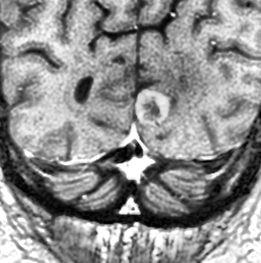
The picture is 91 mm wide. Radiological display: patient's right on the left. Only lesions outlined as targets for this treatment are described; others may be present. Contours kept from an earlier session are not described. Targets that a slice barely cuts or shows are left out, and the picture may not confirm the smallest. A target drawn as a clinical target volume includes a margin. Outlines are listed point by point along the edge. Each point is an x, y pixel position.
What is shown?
Head MRI for radiotherapy planning; coronal slice, close-up.
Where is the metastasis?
A metastasis in the left occipital lobe measures 14 mm; position: outline (138, 95) (165, 98) (169, 122) (143, 132) (134, 116).